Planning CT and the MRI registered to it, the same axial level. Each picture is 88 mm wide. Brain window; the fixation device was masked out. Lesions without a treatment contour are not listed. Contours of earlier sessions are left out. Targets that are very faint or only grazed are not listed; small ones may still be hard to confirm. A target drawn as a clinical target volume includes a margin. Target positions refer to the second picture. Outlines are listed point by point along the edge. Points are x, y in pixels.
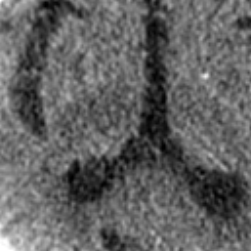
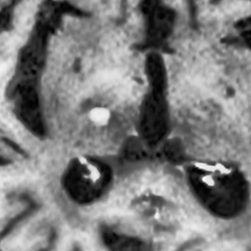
Findings: A metastasis in the right internal capsule measures 9 x 7 mm; position: outline (96, 105) (107, 105) (109, 114) (107, 120) (100, 125) (94, 125) (83, 118) (88, 109).